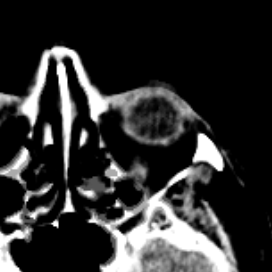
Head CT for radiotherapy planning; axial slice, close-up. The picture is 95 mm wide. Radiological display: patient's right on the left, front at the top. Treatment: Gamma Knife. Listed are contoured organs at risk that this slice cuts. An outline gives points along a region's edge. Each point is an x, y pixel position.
Findings: Position of the left eye: outline 145,84 174,93 186,108 186,127 168,145 135,144 120,128 122,103.